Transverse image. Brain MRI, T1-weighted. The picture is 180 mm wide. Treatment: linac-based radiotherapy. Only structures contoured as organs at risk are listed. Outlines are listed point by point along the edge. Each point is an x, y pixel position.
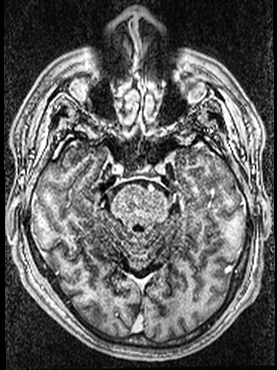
Brainstem: outline (134, 183) (156, 184) (166, 194) (165, 211) (151, 228) (144, 224) (131, 227) (118, 210) (120, 191) (126, 184).